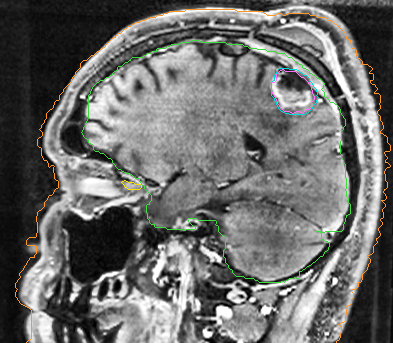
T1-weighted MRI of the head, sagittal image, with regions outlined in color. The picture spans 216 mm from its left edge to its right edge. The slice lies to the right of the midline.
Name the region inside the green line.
The brain.
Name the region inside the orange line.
The external contour of the head.
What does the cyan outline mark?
The planning target volume (PTV).
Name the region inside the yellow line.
The right optic nerve.
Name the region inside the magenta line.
The gross tumor volume (GTV) of a metastasis in the right parietal lobe.